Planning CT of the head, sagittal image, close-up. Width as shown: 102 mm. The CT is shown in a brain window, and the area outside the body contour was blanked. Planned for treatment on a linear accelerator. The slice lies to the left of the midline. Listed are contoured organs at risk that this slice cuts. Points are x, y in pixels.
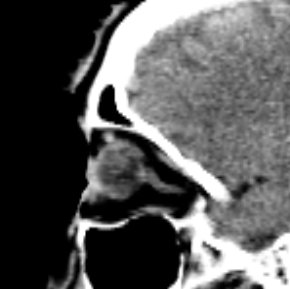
Findings: The left eye is at (116, 171). The left optic nerve is at (165, 184).